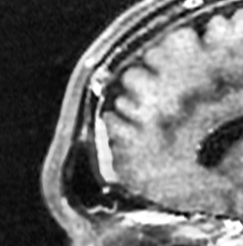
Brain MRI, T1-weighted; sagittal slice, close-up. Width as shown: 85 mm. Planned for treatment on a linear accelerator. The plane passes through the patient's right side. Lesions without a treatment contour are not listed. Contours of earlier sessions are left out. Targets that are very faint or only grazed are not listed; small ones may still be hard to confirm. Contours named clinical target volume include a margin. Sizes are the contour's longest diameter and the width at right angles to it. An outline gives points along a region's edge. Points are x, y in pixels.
{"target": "metastasis in the right frontal lobe, 26 x 6 mm, outline (98, 110) (101, 111) (101, 122) (106, 125) (106, 148) (111, 154) (109, 166) (111, 171) (116, 174) (116, 181) (109, 185) (101, 178) (99, 159) (96, 155) (94, 114)"}